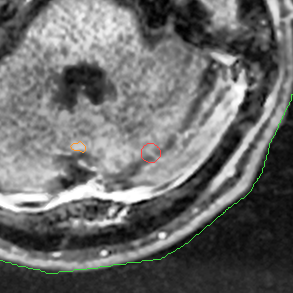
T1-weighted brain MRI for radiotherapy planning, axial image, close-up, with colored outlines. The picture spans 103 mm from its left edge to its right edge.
- Red: the prescription isodose surface of an earlier Gamma Knife session (20 Gy, 50% line).
- Orange: the gross tumor volume (GTV) of a metastasis in the cerebellar vermis.
- Green: the external contour of the head.